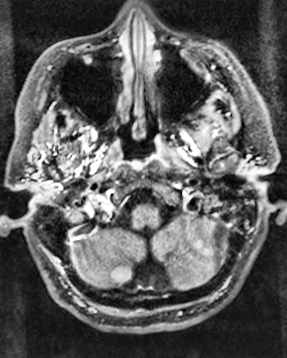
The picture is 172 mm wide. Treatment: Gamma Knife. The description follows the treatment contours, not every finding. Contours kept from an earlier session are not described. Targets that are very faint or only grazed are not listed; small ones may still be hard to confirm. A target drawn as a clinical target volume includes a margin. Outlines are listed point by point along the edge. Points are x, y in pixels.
Findings: Transverse image. T1-weighted MRI of the head. A metastasis in the right cerebellar hemisphere measures 14 x 11 mm; position: outline 118,266 131,267 131,279 124,282 111,278 112,270. There is a metastasis in the left cerebellar hemisphere, 4 mm, at outline 194,242 200,242 200,247 195,248.
Impression: 2 targets described on this slice.